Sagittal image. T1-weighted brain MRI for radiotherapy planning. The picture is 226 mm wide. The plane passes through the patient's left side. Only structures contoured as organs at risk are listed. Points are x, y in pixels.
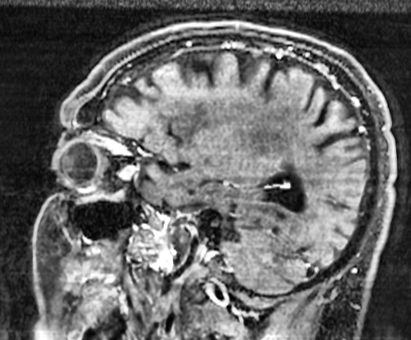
The left lens is at (66, 165). Left eye: (80, 158).